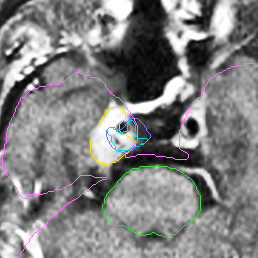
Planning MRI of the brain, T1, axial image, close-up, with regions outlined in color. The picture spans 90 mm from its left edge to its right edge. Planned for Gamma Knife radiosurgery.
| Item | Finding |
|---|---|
| Yellow | the gross tumor volume (GTV) of a tumor at the right skull base |
| Blue | the prescription isodose surface of an earlier Gamma Knife session (22 Gy, 50% line) |
| Cyan | the contour of a tumor at the right skull base, treated in an earlier session |
| Green | the brainstem |
| Magenta | the brain |